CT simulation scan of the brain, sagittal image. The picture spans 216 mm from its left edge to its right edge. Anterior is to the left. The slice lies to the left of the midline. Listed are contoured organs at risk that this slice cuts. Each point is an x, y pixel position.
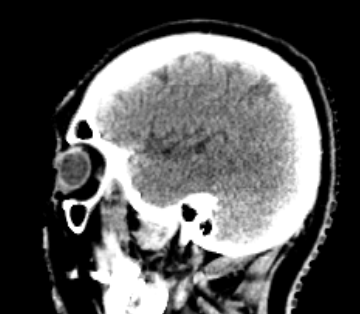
- Left eye: (72, 167).